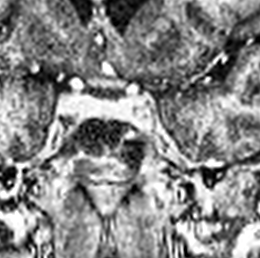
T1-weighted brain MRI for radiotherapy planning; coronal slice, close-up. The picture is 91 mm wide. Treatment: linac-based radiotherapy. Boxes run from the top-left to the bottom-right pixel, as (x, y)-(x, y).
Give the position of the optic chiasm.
box (89, 83)-(132, 101)